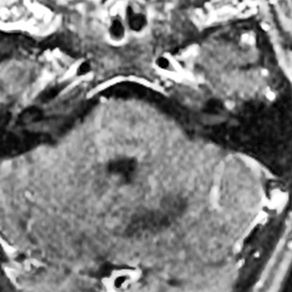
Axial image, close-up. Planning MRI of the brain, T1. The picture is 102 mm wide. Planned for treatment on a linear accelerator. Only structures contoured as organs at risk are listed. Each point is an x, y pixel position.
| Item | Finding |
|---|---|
| Brainstem | (127, 128) |